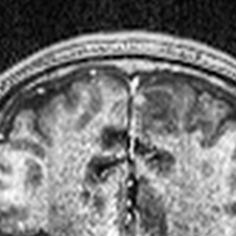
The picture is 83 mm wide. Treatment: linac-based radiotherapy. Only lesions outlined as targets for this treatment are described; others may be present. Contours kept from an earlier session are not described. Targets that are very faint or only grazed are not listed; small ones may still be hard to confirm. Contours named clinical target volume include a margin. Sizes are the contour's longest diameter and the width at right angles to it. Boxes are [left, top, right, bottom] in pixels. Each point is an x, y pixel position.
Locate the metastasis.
A metastasis in the left frontal lobe, 8 x 6 mm: box [135, 96, 151, 114].
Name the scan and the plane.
Planning MRI of the brain, T1; transverse slice, close-up.